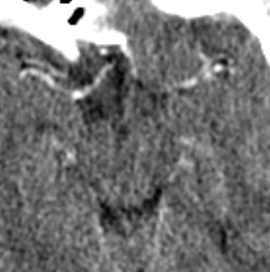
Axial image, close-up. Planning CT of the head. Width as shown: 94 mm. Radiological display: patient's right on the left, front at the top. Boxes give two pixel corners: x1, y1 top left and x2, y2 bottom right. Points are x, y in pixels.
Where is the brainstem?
box x1=62 y1=117 x2=189 y2=207
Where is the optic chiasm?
box x1=97 y1=85 x2=107 y2=97; box x1=124 y1=85 x2=136 y2=95
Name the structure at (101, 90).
The optic chiasm.